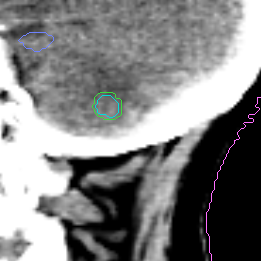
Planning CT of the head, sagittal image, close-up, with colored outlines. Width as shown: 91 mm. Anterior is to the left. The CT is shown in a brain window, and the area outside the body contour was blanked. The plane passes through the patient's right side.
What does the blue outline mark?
The brainstem.
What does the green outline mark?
The planning target volume (PTV).
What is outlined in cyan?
The gross tumor volume (GTV) of a metastasis in the right cerebellar hemisphere.
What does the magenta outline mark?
The external contour of the head.